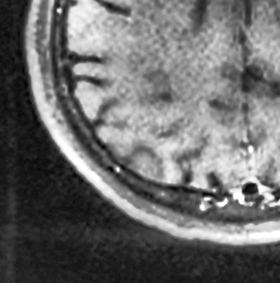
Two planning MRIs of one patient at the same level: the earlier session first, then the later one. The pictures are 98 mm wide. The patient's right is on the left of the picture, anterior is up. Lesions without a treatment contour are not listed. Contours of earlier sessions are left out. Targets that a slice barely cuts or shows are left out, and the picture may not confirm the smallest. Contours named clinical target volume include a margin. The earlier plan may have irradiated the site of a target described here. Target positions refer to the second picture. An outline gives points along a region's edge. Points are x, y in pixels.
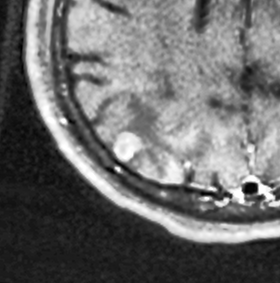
On the later scan a metastasis in the right parietal lobe was outlined as a new target, 12 x 10 mm, position outline 120,130 132,130 138,133 145,143 143,153 137,161 125,161 114,150 111,139; the earlier plan had no target here.